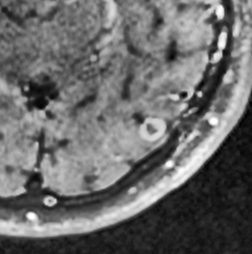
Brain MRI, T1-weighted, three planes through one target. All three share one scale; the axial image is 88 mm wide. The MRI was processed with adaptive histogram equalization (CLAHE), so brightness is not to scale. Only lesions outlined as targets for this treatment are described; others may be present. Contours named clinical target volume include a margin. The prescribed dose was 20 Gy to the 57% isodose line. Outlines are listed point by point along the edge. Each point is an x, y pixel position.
Axial: 9 mm across and 9 mm from front to back.
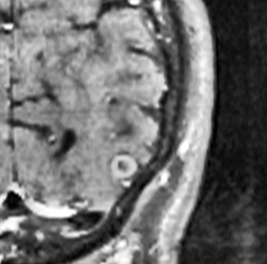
Coronal: 9 mm wide and 7 mm high, outline (114, 158) (128, 158) (135, 162) (135, 169) (128, 177) (112, 177) (110, 165).
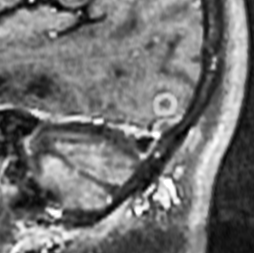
Sagittal: 8 mm from front to back and 7 mm high, outline (157, 96) (173, 96) (178, 102) (178, 109) (173, 115) (161, 115) (155, 111).
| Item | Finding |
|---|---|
| Target | metastasis on the left, 9 x 9 x 7 mm, 0.28 mL |